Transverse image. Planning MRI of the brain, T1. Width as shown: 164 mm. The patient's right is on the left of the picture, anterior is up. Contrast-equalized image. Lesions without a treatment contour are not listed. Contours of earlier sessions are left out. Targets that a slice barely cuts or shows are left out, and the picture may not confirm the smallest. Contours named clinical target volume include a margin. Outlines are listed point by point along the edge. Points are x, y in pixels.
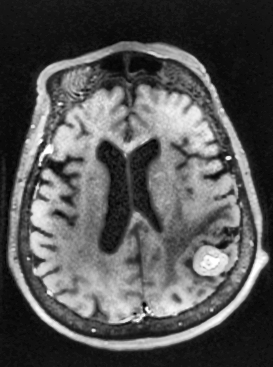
There is a metastasis in the left parietal lobe, 22 x 19 mm, at outline 203,246 217,248 229,257 229,265 217,276 201,275 193,267 195,255.